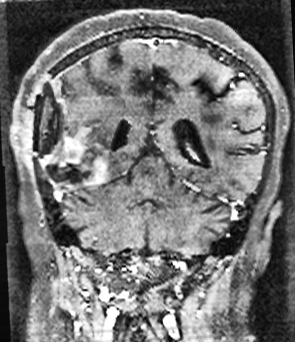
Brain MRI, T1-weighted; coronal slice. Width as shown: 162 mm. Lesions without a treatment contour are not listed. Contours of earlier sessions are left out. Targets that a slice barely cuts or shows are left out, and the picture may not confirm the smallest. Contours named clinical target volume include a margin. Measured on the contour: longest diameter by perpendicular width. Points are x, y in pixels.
{"target": "surgical cavity in the right temporal region, 53 x 38 mm, (70, 163)"}